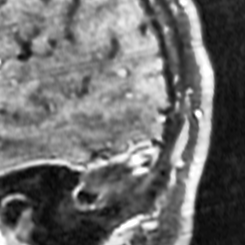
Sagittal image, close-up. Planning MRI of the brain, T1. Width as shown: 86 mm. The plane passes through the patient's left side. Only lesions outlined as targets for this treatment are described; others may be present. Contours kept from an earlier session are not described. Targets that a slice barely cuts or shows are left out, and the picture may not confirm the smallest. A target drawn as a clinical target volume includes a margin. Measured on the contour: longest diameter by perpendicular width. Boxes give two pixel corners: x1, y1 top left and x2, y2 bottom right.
Findings: There is a metastasis in the left temporal lobe, 4 mm, at box x1=103 y1=113 x2=114 y2=120.
Impression: Metastasis in the left temporal lobe.